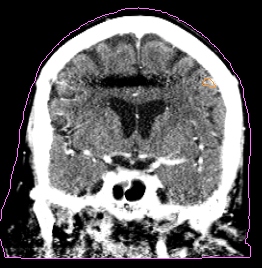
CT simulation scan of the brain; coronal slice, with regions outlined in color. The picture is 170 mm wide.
- Orange: the gross tumor volume (GTV) of a metastasis in the left frontal lobe.
- Magenta: the external contour of the head.